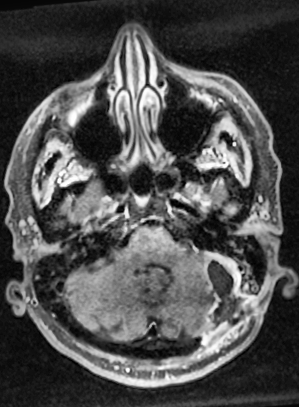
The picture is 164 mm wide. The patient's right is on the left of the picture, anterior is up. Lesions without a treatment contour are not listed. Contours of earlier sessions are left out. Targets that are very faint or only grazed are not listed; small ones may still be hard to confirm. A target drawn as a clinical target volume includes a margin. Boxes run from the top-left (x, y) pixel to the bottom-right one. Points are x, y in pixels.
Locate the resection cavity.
A surgical cavity in the left cerebellar hemisphere measures 46 x 22 mm; position: box (204, 250) to (244, 333).
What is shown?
Planning MRI of the brain, transverse image.